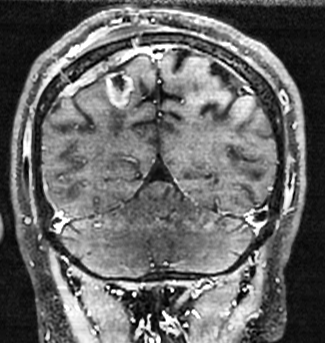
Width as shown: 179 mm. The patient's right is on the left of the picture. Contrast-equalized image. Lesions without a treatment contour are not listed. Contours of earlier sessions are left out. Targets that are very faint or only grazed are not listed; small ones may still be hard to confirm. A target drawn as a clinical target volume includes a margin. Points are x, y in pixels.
Coronal image. Planning MRI of the brain, T1. A metastasis in the right parietal lobe, 23 x 16 mm: (119, 87).